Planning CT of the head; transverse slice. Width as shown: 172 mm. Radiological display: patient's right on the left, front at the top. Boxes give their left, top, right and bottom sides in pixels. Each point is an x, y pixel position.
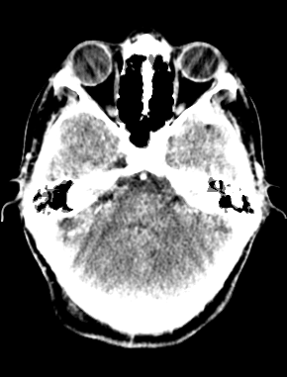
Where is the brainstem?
box left=117, top=179, right=169, bottom=226
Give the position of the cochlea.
box left=195, top=182, right=203, bottom=188
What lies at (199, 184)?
The cochlea.